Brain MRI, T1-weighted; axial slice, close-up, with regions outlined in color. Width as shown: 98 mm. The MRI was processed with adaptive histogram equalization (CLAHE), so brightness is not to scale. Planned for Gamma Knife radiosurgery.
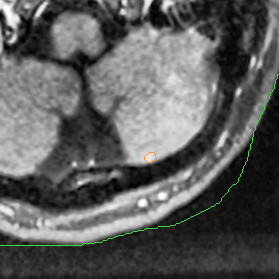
{"orange": "the gross tumor volume (GTV) of a metastasis in the left cerebellar hemisphere", "green": "the external contour of the head"}